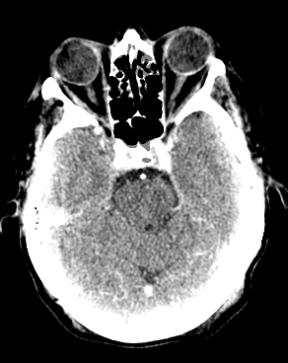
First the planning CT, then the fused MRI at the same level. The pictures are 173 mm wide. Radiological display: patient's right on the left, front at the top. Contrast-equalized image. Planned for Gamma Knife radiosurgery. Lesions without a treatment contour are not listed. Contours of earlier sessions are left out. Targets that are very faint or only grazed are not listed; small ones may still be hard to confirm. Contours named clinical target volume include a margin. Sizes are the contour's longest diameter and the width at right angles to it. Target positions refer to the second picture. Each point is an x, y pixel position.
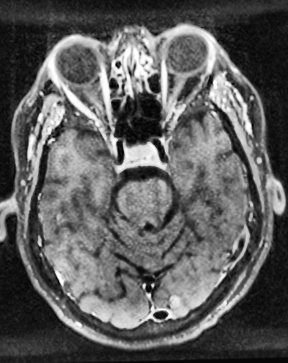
- There is a metastasis on the left, 9 x 8 mm, at (175, 302).